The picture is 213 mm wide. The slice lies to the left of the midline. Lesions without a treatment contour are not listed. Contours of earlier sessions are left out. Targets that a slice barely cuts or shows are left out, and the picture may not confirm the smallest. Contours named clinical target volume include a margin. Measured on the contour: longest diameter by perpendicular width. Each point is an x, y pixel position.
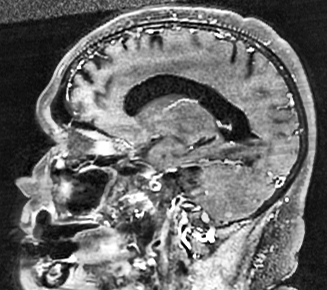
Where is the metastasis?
A metastasis in the left cerebellar hemisphere measures 6 mm; position: (230, 213).
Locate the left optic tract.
(174, 134)
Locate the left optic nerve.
(119, 148)
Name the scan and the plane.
Planning MRI of the brain, T1, sagittal image.